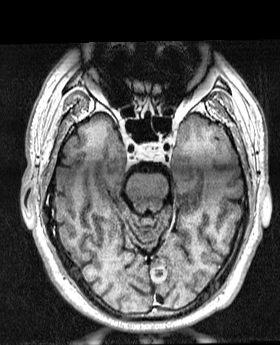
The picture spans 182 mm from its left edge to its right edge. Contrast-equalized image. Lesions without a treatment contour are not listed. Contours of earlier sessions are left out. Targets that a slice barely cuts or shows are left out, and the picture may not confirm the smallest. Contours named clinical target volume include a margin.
Head MRI for radiotherapy planning; axial slice. In the left occipital lobe, a metastasis of 12 mm.